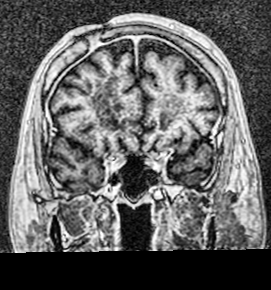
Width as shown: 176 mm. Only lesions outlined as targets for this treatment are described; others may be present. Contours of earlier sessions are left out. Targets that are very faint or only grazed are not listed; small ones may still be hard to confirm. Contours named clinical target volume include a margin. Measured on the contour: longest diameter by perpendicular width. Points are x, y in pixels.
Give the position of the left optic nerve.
(151, 153)
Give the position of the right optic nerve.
(118, 152)
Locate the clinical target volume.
A clinical target volume on the right, 51 x 38 mm: (105, 103).
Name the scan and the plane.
Brain MRI, T1-weighted; coronal slice.